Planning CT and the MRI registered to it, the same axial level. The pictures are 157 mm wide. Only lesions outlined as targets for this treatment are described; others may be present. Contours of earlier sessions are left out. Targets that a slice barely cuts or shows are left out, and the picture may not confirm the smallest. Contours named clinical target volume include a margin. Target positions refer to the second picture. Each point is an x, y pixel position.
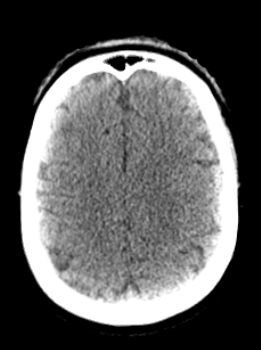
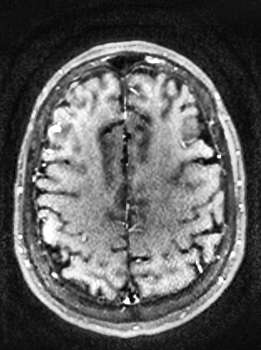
{"target": "metastasis in the right frontal lobe, 5 mm, (54, 130)"}